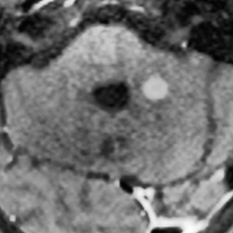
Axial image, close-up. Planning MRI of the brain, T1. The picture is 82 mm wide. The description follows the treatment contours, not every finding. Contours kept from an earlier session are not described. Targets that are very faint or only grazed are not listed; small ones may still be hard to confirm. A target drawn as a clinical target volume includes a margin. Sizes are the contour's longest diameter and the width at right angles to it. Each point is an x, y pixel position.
Findings: A metastasis in the left cerebellar hemisphere, 9 x 8 mm: (154, 87). The brainstem is at (105, 54).
Impression: Metastasis in the left cerebellar hemisphere.